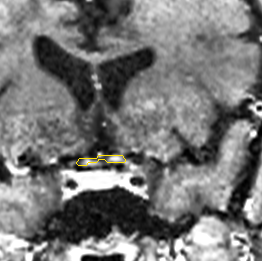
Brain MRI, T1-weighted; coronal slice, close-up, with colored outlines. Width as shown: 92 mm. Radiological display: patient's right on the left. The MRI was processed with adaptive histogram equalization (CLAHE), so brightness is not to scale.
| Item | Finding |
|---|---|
| Yellow | the optic chiasm |